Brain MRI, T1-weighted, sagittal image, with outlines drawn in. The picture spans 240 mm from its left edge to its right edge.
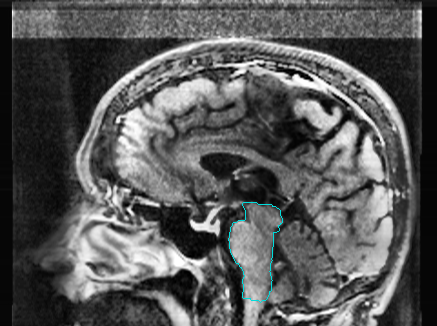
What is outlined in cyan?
The brainstem.